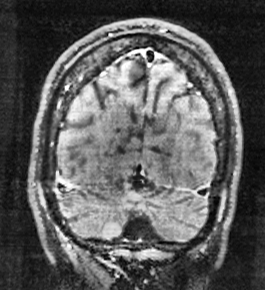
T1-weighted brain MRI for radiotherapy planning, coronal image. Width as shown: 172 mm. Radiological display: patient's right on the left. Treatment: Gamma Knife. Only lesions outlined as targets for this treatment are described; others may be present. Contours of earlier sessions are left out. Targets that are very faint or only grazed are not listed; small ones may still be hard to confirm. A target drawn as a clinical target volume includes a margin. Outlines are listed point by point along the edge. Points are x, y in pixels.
{"target 1": "metastasis in the right cerebellar hemisphere, 14 x 11 mm, outline (106, 224) (116, 224) (120, 226) (123, 229) (120, 237) (114, 239) (104, 238) (103, 229) (107, 225)", "target 2": "metastasis in the cerebellar vermis, 9 x 5 mm, outline (128, 194) (139, 194) (142, 196) (138, 202) (130, 200)"}